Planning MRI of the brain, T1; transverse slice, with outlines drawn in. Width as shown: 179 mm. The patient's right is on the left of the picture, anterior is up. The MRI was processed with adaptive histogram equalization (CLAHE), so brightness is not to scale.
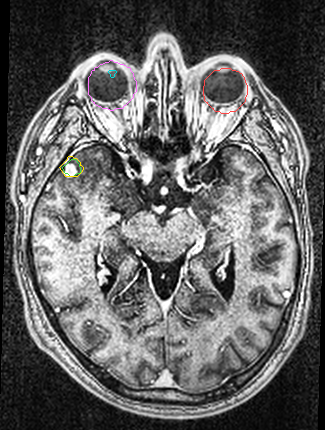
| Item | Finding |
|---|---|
| Green | the gross tumor volume (GTV) of a metastasis in the right temporal lobe |
| Yellow | the planning target volume (PTV) |
| Red | the left eye |
| Cyan | the right lens |
| Magenta | the right eye |